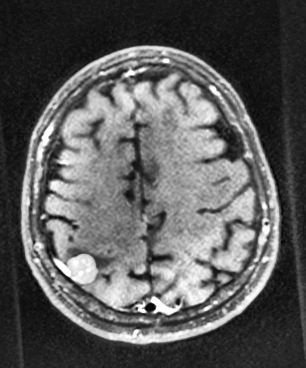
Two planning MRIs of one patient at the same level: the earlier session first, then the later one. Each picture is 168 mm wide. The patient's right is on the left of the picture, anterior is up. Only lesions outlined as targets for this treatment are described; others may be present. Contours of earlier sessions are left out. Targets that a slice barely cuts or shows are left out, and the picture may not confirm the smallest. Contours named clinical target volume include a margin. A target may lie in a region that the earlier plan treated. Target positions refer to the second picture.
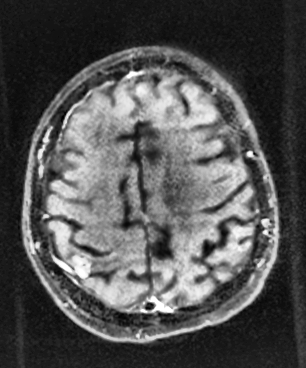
- On the later scan the metastasis in the right postcentral gyrus was outlined again, 13 x 10 mm. Its outlined volume was 2.0 mL in the earlier plan and is 0.65 mL now.